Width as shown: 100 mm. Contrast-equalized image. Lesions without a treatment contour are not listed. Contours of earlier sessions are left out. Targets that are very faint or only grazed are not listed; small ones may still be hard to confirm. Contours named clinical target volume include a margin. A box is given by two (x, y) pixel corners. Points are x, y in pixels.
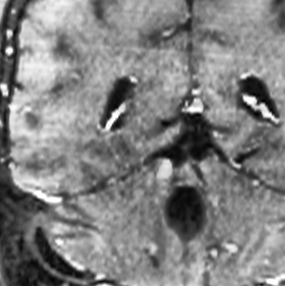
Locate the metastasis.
A metastasis in the right cerebellar hemisphere, 8 x 6 mm: box (156, 164)-(173, 185).
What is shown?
Coronal image, close-up. Planning MRI of the brain, T1.